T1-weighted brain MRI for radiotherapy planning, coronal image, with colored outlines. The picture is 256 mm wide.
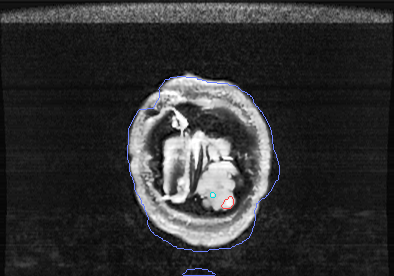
- Cyan: the gross tumor volume (GTV) of a metastasis in the left occipital region.
- Red: the gross tumor volume (GTV) of a metastasis in the left occipital region.
- Blue: the external contour of the head.